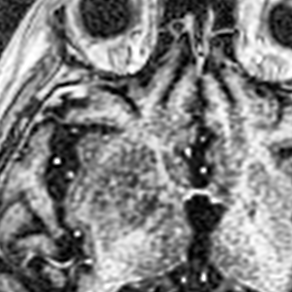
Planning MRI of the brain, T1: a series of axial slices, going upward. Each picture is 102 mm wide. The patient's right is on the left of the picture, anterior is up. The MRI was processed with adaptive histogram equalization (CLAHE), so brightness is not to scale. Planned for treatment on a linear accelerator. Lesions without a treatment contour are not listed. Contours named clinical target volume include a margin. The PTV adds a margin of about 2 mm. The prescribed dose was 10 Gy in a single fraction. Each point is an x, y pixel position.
Axial: 30 mm across and 54 mm from front to back, (130, 190).
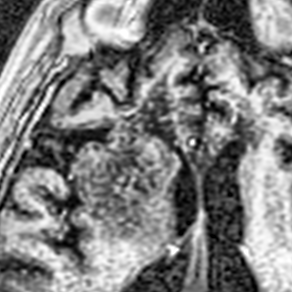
Axial: 36 mm across and 61 mm from front to back, (127, 181).
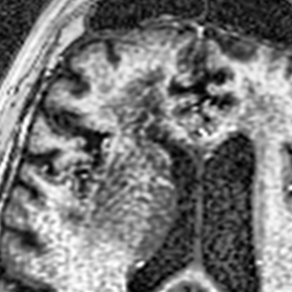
Axial: 36 mm across and 69 mm from front to back, (128, 205).
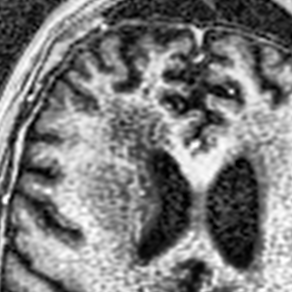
Axial: 39 mm across and 70 mm from front to back.
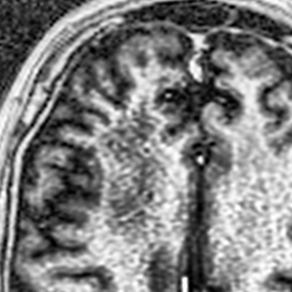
Axial: 29 mm across and 56 mm from front to back, (129, 141).
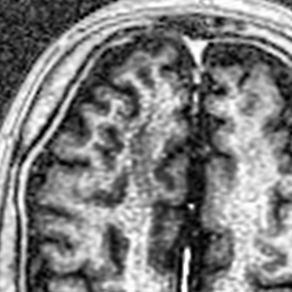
Axial: 20 mm across and 37 mm from front to back, (142, 138).
The clinical target volume on the right measures 41 mm from side to side, 74 mm from front to back and 48 mm in height, with a volume of 59.1 mL.